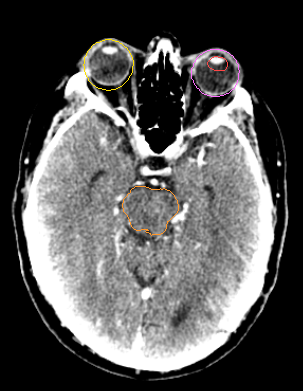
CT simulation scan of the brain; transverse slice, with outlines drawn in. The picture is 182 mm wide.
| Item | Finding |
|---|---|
| Red | the left lens |
| Magenta | the left eye |
| Orange | the brainstem |
| Yellow | the right eye |